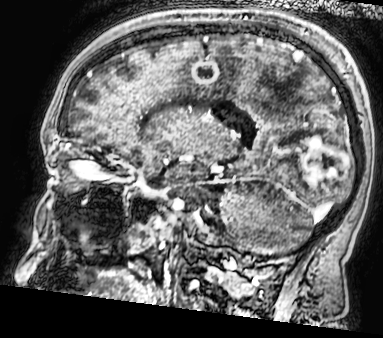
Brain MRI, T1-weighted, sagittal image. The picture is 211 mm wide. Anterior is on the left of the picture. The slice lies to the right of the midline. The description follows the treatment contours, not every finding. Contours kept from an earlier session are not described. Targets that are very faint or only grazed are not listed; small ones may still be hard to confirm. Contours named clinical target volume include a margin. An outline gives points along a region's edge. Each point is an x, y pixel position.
Findings: A metastasis in the right frontal lobe measures 16 x 14 mm; position: outline 207,60 215,63 220,74 214,83 211,83 210,85 199,85 194,81 191,69 195,63. There is a metastasis in the right parieto-occipital region, 32 x 27 mm, at outline 311,136 319,136 328,145 348,156 350,173 346,178 324,181 320,187 308,187 302,160 302,152 305,148 300,141.
Impression: 2 targets described on this slice.